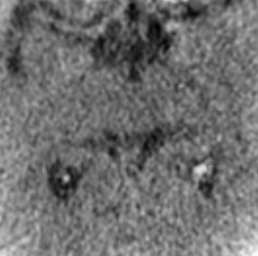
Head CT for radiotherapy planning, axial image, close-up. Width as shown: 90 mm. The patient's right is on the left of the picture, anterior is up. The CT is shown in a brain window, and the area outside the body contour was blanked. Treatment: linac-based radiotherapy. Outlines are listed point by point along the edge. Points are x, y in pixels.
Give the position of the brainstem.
outline 107,58 118,60 129,77 144,62 175,74 179,105 171,117 144,132 111,131 104,121 84,117 76,87 84,72